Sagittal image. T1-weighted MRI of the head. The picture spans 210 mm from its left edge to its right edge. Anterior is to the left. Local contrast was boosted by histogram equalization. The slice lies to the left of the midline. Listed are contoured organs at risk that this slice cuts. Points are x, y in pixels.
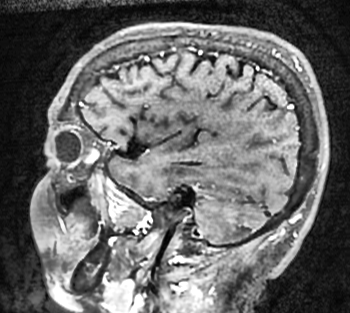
Findings: Left cochlea: (174, 199). The left eye is at (68, 145).